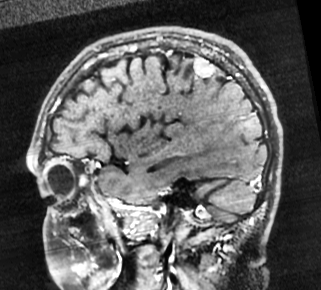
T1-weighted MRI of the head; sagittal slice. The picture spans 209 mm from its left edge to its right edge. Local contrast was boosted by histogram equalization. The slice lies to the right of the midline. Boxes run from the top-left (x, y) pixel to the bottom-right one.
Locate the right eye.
box (42, 161) to (75, 195)